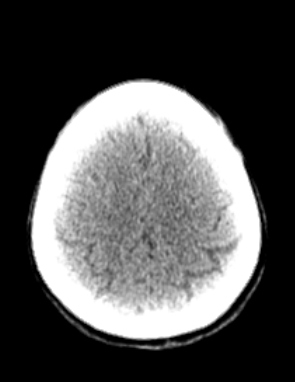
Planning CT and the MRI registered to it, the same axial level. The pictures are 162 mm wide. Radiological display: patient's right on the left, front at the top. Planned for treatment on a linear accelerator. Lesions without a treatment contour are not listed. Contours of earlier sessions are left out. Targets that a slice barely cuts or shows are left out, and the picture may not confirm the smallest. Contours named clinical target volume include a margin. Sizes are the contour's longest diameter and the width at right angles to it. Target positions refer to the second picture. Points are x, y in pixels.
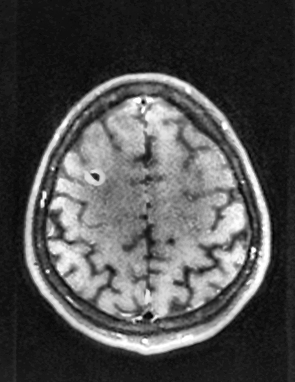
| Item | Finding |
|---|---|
| Target | metastasis in the right frontal lobe, 12 x 9 mm, (94, 178) |